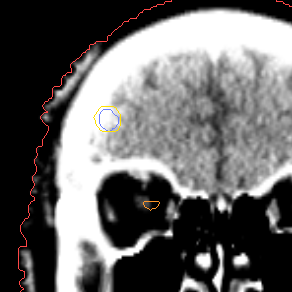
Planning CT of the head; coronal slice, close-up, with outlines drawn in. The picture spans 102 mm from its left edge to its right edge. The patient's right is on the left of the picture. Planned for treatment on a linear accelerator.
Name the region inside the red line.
The external contour of the head.
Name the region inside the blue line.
The gross tumor volume (GTV) of a metastasis in the right frontal lobe.
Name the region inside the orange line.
The right optic nerve.
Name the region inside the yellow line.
The combined planning target volume of several targets.